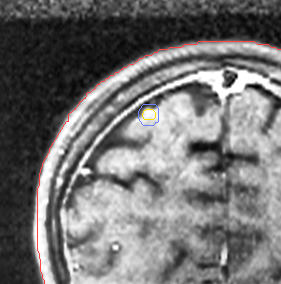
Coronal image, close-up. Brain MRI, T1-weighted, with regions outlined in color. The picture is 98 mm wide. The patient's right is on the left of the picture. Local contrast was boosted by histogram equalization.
- Yellow: the gross tumor volume (GTV) of a metastasis in the right parietal lobe.
- Blue: the planning target volume (PTV).
- Red: the external contour of the head.